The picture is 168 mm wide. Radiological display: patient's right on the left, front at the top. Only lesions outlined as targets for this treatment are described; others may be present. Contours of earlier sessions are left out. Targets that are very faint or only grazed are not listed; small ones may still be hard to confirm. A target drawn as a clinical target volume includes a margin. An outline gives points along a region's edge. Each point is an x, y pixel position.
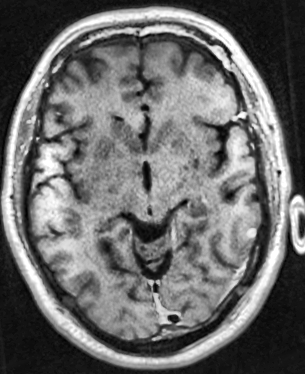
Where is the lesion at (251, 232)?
A metastasis in the left posterior temporal lobe measures 7 x 6 mm.
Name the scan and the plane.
Transverse image. Head MRI for radiotherapy planning.